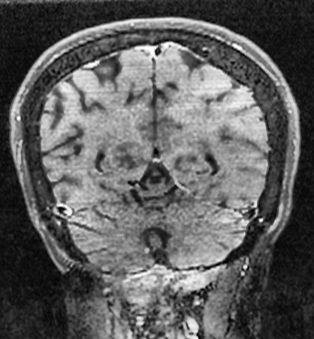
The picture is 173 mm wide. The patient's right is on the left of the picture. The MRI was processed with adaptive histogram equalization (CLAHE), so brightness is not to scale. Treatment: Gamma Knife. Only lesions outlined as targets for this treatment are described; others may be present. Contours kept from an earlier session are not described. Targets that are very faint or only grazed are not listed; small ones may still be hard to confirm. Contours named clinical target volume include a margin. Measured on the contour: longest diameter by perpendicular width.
Findings: Head MRI for radiotherapy planning; coronal slice. A metastasis in the cerebellum measures 3 mm.
Impression: Metastasis in the cerebellum.